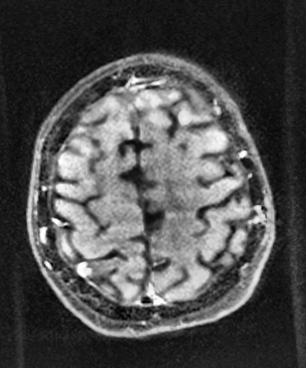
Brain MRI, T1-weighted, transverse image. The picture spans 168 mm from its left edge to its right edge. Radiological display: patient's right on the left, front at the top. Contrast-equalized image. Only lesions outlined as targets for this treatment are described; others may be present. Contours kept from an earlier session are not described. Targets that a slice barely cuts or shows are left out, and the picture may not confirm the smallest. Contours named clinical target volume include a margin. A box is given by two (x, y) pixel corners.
- A metastasis in the right postcentral gyrus measures 10 x 8 mm; position: box (75, 262)-(92, 277).